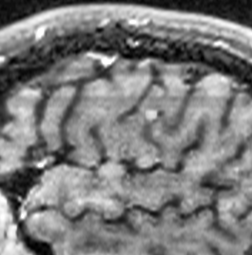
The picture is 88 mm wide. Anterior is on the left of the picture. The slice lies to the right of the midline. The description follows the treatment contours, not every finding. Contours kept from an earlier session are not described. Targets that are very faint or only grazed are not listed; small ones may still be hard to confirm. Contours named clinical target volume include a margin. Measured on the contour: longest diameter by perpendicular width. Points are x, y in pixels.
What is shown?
Brain MRI, T1-weighted; sagittal slice, close-up.
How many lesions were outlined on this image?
Two.
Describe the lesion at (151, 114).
There is a metastasis in the right frontoparietal region, 4 mm.
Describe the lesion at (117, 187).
A metastasis in the right temporal lobe measures 3 mm.